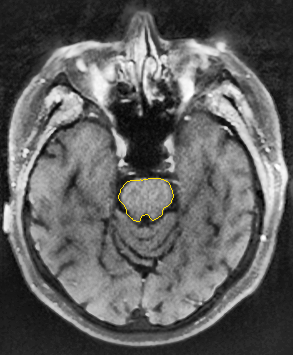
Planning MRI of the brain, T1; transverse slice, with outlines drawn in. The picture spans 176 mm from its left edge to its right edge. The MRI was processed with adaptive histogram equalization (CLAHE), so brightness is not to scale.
- Yellow: the brainstem.